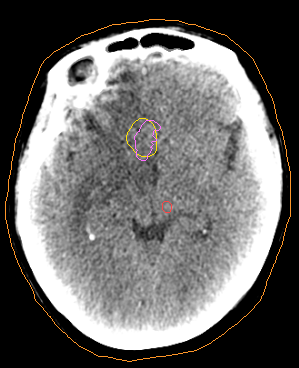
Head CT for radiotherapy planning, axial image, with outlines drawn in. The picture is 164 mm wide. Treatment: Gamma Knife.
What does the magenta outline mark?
The gross tumor volume (GTV) of a metastasis in or next to the ventricles.
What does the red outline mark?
The gross tumor volume (GTV) of a metastasis on the left.
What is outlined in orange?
The external contour of the head.
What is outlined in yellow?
The prescription isodose surface of an earlier Gamma Knife session (17 Gy, 50% line).